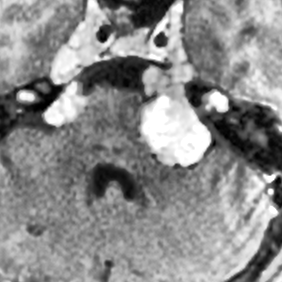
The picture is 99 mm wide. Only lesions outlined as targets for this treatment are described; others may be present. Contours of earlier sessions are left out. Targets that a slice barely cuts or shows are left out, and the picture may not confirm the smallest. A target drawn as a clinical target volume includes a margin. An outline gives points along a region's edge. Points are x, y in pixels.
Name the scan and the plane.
T1-weighted brain MRI for radiotherapy planning; axial slice, close-up.
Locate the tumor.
There is a tumor on the left, 37 x 25 mm, at outline 152,62 192,69 187,81 190,97 203,107 212,128 212,140 197,159 165,159 142,133 148,100 143,87 145,66.
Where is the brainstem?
outline 100,83 129,83 140,94 146,150 135,166 105,160 78,166 64,150 64,121 74,104